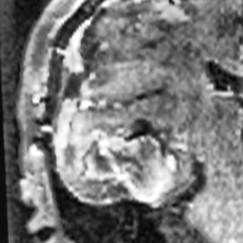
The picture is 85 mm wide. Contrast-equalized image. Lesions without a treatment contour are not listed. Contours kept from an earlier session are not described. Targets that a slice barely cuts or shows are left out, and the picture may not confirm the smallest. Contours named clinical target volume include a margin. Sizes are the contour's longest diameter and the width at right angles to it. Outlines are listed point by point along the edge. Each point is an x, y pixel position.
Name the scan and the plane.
Planning MRI of the brain, T1; coronal slice, close-up.
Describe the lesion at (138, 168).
A resection cavity in the right temporal region measures 56 x 39 mm.